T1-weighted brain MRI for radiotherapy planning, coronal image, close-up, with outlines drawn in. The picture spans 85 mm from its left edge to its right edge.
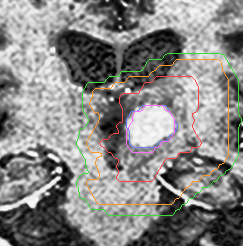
- Blue: the gross tumor volume (GTV) of a tumor on the left.
- Red: the region of high FLAIR signal.
- Orange: the clinical target volume (CTV).
- Green: the planning target volume (PTV).
- Magenta: the tumor volume as seen on PET.